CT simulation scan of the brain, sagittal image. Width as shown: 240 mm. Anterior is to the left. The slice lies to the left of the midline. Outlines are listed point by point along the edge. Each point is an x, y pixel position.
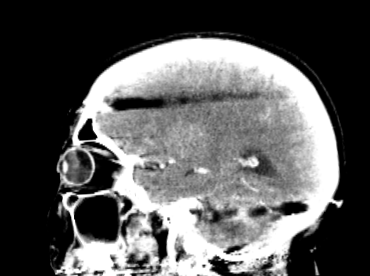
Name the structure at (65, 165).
The left lens.
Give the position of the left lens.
outline (65, 160) (69, 163) (69, 172) (67, 174) (63, 171) (63, 163)
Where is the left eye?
outline (69, 148) (85, 150) (96, 161) (96, 175) (82, 189) (69, 189) (55, 173) (60, 155)